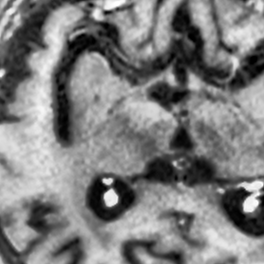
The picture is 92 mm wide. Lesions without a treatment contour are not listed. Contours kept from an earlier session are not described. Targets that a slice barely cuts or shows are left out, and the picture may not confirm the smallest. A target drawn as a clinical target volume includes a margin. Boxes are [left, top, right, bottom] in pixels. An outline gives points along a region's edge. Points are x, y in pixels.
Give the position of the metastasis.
A metastasis in the right internal capsule, 6 mm: box [122, 128, 134, 140].
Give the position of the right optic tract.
outline 164,70 171,70 173,72 173,81 177,87 177,93 171,92 169,79 165,78 160,85 147,92 142,97 138,97 118,111 111,111 111,103 117,101 127,91 157,78
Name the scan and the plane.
T1-weighted MRI of the head, axial image, close-up.